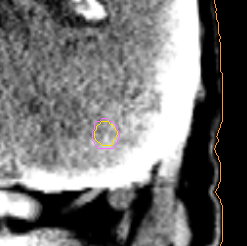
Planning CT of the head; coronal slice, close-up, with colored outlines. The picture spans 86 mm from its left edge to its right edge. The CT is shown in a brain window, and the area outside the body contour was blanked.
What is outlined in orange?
The external contour of the head.
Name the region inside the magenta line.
The planning target volume (PTV).
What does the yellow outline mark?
The gross tumor volume (GTV) of a metastasis in the left cerebellar hemisphere.